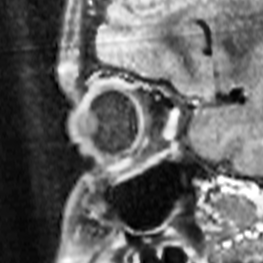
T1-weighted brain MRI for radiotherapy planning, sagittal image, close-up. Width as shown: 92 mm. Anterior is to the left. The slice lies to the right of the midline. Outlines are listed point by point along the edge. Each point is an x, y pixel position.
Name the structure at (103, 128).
The right eye.
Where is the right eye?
outline (107, 89) (132, 98) (144, 135) (127, 160) (96, 166) (70, 147) (66, 122) (82, 95)
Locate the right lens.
outline (82, 119) (87, 119) (93, 128) (94, 139) (84, 139) (80, 131)